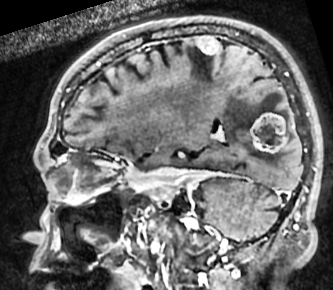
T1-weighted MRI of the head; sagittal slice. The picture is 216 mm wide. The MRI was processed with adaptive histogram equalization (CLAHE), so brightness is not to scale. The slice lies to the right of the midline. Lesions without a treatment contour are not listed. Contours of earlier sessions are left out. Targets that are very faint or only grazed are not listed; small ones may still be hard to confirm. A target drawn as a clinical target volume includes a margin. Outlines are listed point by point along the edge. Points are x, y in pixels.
There is a metastasis in the right frontal lobe, 16 x 13 mm, at outline 201,36 213,36 217,40 218,49 215,54 206,55 200,50 196,44 196,39. A metastasis in the right parieto-occipital region measures 26 x 25 mm; position: outline 268,113 281,115 286,121 288,140 276,152 266,152 255,147 251,133 255,121.